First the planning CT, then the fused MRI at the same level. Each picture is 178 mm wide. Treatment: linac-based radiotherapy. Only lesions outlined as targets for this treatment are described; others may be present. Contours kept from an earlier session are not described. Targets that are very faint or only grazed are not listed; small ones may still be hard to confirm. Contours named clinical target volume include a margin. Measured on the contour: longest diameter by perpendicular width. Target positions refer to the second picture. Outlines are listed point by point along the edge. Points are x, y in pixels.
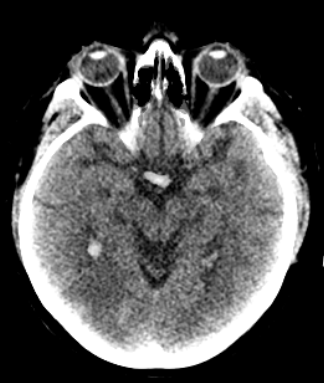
Left optic nerve, in 2 parts: outline 206,109 208,113 206,121 202,125 196,125 199,115; outline 214,88 216,93 214,95 214,98 209,101 210,91.
The right eye is at outline 96,42 108,42 124,56 124,76 113,88 92,89 78,77 78,56.
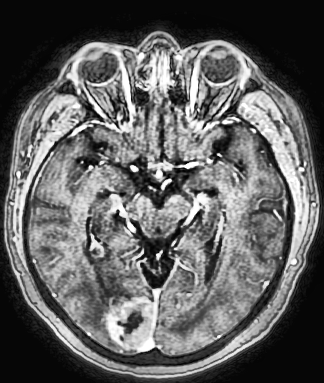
A metastasis in the right parieto-occipital region, 32 x 29 mm: outline 131,298 148,298 158,311 152,339 139,352 123,350 113,342 104,322 111,308.